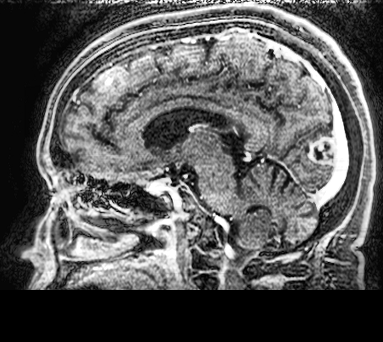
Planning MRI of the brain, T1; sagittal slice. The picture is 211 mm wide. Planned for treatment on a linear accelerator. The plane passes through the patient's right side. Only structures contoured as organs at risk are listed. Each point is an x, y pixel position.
The right optic nerve is at (146, 184). The brainstem is at (216, 186). Right optic tract: (178, 171).